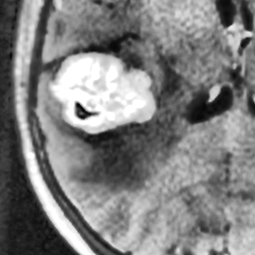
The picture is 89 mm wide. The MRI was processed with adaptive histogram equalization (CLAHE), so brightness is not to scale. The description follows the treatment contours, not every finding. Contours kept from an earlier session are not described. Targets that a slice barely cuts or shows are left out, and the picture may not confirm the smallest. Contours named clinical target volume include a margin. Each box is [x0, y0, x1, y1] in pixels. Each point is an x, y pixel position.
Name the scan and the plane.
Planning MRI of the brain, T1; transverse slice, close-up.
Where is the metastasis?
A metastasis on the right, 38 x 30 mm: box [49, 54, 155, 135].